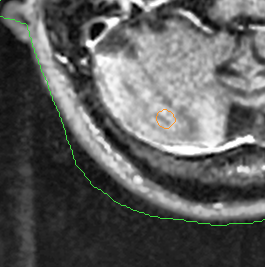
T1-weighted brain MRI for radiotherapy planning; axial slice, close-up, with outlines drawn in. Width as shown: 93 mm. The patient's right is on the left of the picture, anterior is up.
- Orange: the prescription isodose surface of an earlier Gamma Knife session (20 Gy, 50% line).
- Green: the external contour of the head.